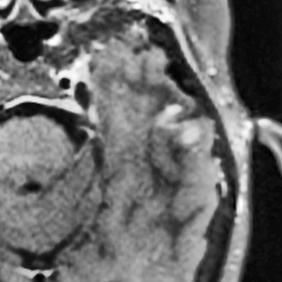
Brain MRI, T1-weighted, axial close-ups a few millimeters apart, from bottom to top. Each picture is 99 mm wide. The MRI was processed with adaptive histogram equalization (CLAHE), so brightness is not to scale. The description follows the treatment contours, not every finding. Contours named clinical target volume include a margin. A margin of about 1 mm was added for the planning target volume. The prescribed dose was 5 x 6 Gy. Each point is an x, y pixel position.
Axial: 9 mm across and 9 mm from front to back (largest piece), (163, 121); (190, 134).
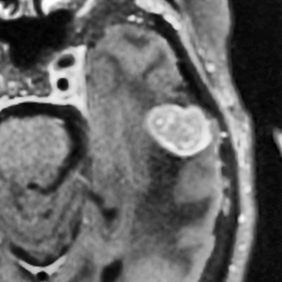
Axial: 24 mm across and 18 mm from front to back.
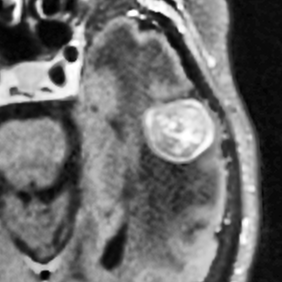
Axial: 25 mm across and 22 mm from front to back, (180, 132).
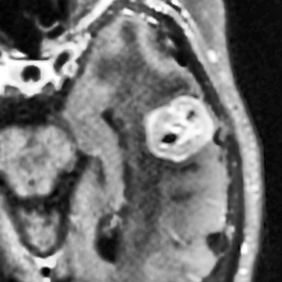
Axial: 23 mm across and 23 mm from front to back, (185, 127).
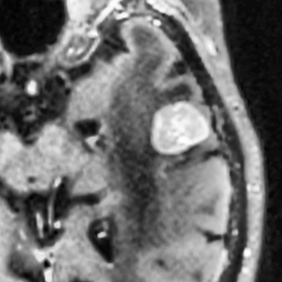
Axial: 20 mm across and 18 mm from front to back, (177, 128).
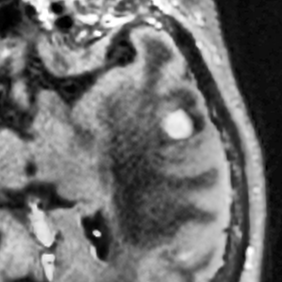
Axial: 9 mm across and 9 mm from front to back.
The metastasis in the left temporal lobe measures 26 mm from side to side, 23 mm from front to back and 22 mm in height, with a volume of 6.1 mL.